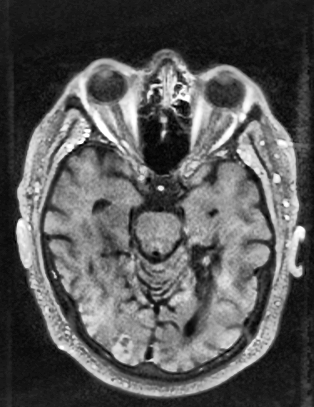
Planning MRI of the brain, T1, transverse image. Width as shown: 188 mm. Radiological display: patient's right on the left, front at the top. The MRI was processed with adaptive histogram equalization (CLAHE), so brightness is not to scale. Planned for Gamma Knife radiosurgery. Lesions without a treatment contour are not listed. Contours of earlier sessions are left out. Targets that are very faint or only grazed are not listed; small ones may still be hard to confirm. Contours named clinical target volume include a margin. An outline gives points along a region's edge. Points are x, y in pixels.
{"target": "metastasis in the right occipital lobe, 19 x 12 mm, outline 123,333 129,335 134,342 128,363 126,364 120,363 113,352 120,335"}